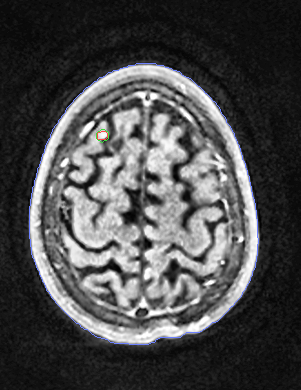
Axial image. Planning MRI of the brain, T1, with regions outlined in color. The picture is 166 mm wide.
- Red: the gross tumor volume (GTV) of a metastasis in the right frontal lobe.
- Green: the planning target volume (PTV).
- Blue: the external contour of the head.